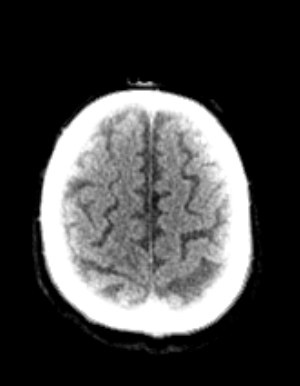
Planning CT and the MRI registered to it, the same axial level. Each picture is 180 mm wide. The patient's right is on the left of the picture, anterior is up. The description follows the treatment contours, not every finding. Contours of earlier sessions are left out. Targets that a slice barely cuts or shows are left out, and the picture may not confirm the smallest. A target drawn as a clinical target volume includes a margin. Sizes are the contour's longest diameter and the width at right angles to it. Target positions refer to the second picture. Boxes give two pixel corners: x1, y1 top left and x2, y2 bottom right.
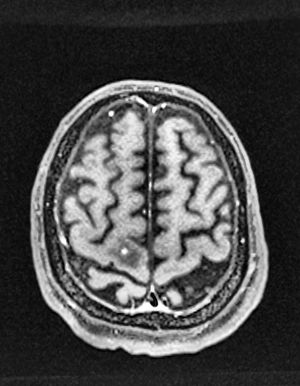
- A metastasis in the right frontal lobe, 7 mm: box x1=121 y1=246 x2=129 y2=256.